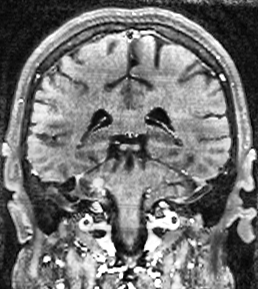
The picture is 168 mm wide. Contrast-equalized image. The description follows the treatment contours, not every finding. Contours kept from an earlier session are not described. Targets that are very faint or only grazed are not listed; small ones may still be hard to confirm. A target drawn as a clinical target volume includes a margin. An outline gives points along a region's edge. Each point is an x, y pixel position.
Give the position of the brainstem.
outline 121,144 140,146 141,164 147,170 146,189 142,193 139,216 135,219 119,218 117,202 110,191 110,178 117,169 121,153 118,145, leaving out outline 131,150 131,155 130,156 130,163 129,164 130,167 128,168 128,157 129,156 129,154 127,153 127,151 129,151
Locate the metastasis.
A metastasis in the right cerebellar hemisphere, 7 mm: outline 97,175 104,181 102,187 93,185.
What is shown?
Planning MRI of the brain, T1, coronal image.